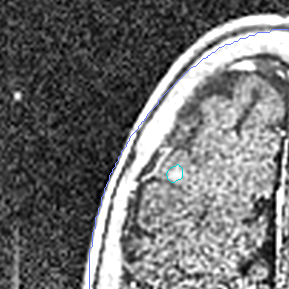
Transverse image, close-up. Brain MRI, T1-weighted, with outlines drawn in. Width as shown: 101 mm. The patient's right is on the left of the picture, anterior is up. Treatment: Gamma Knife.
- Cyan: the gross tumor volume (GTV) of a metastasis on the right.
- Blue: the external contour of the head.